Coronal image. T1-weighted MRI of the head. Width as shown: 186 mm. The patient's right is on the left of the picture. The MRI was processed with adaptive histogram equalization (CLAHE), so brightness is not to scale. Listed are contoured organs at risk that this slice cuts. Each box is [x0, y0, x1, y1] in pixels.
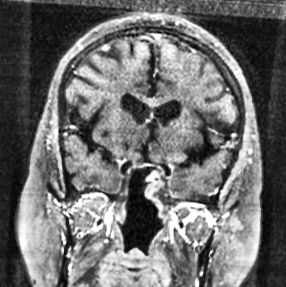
- Left optic nerve: box [153, 161, 161, 164].
- Right optic nerve: box [128, 158, 139, 164].